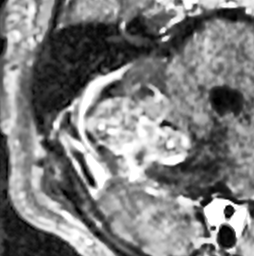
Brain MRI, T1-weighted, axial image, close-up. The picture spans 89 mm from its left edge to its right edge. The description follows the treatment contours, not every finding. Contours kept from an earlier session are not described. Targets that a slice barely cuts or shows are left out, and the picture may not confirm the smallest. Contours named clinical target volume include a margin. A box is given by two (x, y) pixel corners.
- There is a clinical target volume in the right posterior fossa, 39 x 35 mm, at box (81, 85)-(189, 181).